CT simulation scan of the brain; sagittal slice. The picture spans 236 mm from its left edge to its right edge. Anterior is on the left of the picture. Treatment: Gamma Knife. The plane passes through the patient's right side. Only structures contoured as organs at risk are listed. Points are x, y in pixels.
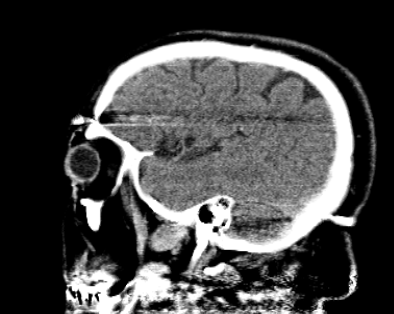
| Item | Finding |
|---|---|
| Right eye | (81, 162) |